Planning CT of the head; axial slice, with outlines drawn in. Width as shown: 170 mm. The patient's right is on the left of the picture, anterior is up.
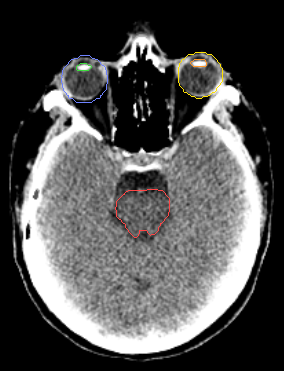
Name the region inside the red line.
The brainstem.
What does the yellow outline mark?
The left eye.
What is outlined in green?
The right lens.
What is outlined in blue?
The right eye.
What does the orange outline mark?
The left lens.